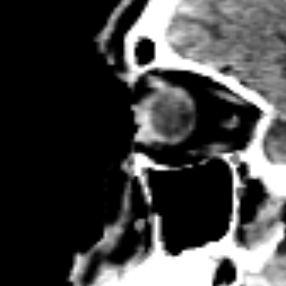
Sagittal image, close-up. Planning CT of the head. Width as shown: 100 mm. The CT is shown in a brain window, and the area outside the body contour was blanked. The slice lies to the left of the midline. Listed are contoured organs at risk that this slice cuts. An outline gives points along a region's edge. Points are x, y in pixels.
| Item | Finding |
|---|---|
| Left optic nerve | outline (211, 127) (231, 127) (236, 135) (210, 136) (203, 133) |
| Left eye | outline (159, 85) (182, 85) (199, 100) (203, 116) (189, 141) (173, 148) (156, 145) (138, 127) (138, 105) |